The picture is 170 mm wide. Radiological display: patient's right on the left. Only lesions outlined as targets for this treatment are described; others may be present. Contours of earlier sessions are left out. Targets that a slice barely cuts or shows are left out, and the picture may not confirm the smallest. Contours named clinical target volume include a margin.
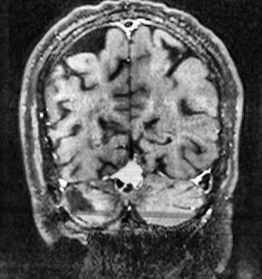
T1-weighted MRI of the head, coronal image. There is a metastasis in the cerebellum, 26 x 21 mm.